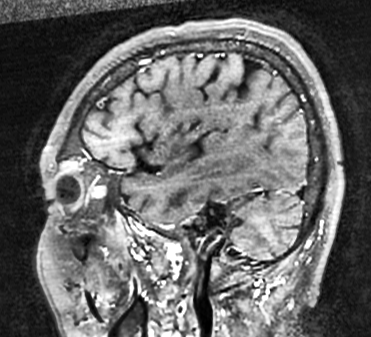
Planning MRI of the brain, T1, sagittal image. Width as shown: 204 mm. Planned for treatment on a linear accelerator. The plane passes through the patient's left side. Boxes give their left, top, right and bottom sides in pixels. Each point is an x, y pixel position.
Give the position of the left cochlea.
box left=197, top=218, right=204, bottom=225
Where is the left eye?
box left=43, top=169, right=89, bottom=214
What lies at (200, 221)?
The left cochlea.